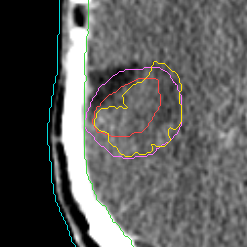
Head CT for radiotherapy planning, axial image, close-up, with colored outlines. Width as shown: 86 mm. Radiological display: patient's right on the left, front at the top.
- Red: the gross tumor volume (GTV) of a tumor in the right frontoparietal region.
- Magenta: the planning target volume (PTV).
- Yellow: the region of high FLAIR signal.
- Cyan: the external contour of the head.
- Green: the brain.